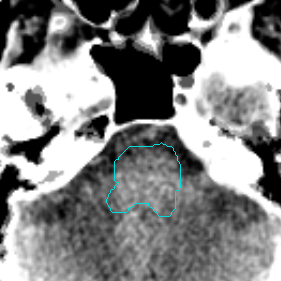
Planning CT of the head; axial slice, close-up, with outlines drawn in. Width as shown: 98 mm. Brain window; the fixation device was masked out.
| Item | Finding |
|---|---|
| Cyan | the brainstem |